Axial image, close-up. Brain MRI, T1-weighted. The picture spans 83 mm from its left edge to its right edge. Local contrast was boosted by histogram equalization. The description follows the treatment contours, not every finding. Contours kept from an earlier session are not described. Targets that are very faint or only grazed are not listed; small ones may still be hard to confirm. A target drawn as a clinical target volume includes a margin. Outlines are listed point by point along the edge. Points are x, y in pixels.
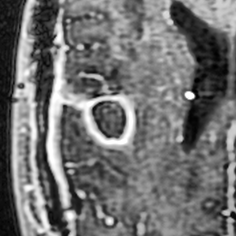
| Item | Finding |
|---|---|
| Target | tumor in the right frontoparietal region, 45 x 37 mm, outline 72,68 95,70 111,84 146,88 160,99 164,139 149,174 131,178 95,160 61,155 52,90 |